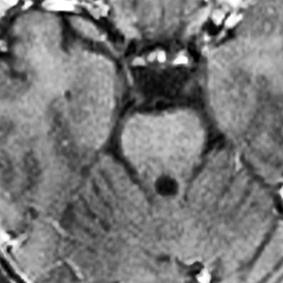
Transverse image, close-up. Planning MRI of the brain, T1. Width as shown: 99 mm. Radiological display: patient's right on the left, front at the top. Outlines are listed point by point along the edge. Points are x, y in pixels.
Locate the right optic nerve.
outline (120, 16) (128, 16) (138, 26) (138, 35) (131, 35) (121, 27)
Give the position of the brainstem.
outline (177, 105) (199, 109) (208, 122) (203, 159) (190, 179) (167, 174) (153, 186) (119, 150) (119, 127) (134, 109) (165, 112)
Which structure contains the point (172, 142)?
The brainstem.